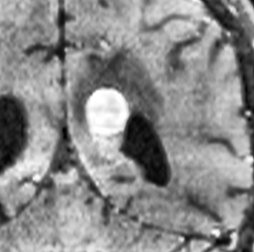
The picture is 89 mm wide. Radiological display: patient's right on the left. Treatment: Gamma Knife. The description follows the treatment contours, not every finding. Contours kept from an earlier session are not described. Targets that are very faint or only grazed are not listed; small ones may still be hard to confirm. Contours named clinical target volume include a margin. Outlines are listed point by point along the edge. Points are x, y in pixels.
- Brain MRI, T1-weighted; coronal slice, close-up.
- A tumor in or next to the ventricles measures 18 x 16 mm; position: outline 97,89 120,91 131,108 122,131 106,137 92,132 85,105.